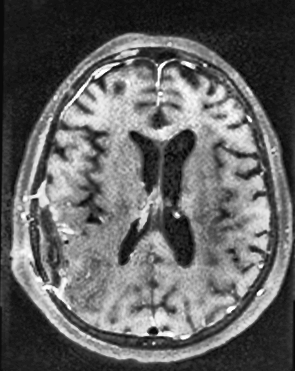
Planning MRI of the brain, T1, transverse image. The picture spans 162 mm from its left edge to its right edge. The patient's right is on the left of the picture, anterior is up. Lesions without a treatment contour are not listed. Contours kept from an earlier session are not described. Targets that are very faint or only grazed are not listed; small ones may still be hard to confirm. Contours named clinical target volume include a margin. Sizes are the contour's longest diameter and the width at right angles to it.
{"target": "surgical cavity in the right temporal region, 70 x 22 mm"}